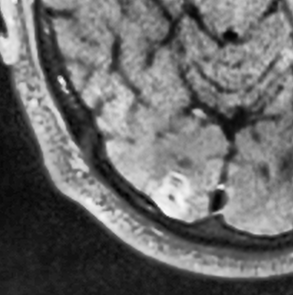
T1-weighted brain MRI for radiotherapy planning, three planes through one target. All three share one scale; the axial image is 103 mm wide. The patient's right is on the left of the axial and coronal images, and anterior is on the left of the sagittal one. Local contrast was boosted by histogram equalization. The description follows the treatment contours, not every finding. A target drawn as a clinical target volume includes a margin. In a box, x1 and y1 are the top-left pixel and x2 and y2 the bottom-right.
Axial: 15 mm across and 17 mm from front to back.
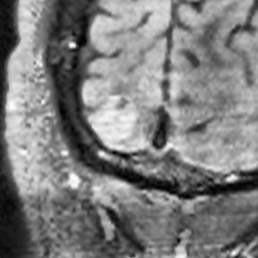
Coronal: 16 mm wide and 16 mm high.
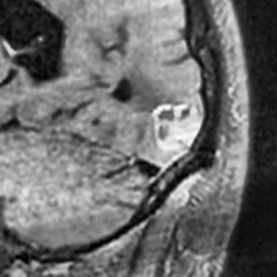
Sagittal: 18 mm from front to back and 16 mm high, box x1=151 y1=106 x2=203 y2=152.
The metastasis in the right occipital lobe measures 16 mm from side to side, 18 mm from front to back and 16 mm in height, with a volume of 2.0 mL.